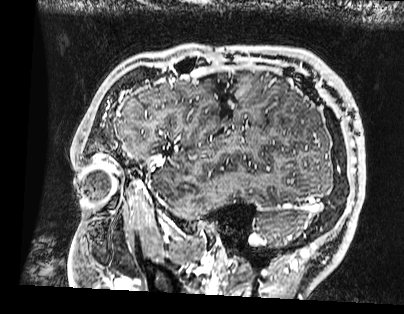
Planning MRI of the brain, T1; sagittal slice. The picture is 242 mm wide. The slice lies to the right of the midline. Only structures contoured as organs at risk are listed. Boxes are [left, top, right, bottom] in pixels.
Right eye: box [76, 162, 116, 206].